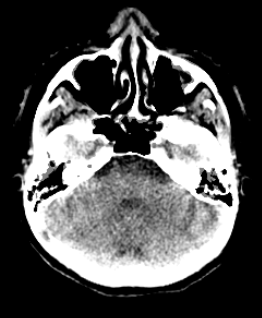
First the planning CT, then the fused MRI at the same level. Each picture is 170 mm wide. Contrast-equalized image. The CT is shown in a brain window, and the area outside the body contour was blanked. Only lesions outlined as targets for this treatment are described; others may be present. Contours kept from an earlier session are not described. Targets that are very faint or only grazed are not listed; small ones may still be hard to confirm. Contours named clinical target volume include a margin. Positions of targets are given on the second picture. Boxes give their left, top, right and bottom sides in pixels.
The brainstem is at box left=102, top=164, right=155, bottom=198.
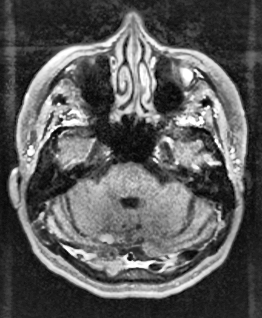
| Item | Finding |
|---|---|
| Target | metastasis in the right cerebellar hemisphere, 8 x 6 mm, box left=101, top=234, right=112, bottom=244 |